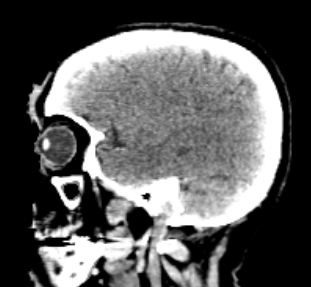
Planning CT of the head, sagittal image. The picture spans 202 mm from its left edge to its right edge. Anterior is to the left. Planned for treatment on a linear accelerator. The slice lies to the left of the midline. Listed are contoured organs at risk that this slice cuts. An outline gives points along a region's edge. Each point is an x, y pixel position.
- Left lens: outline 44,136 48,136 52,143 48,146 47,150 42,148.
- Position of the left eye: outline 53,124 68,127 78,141 75,155 57,166 45,162 37,153 37,135.